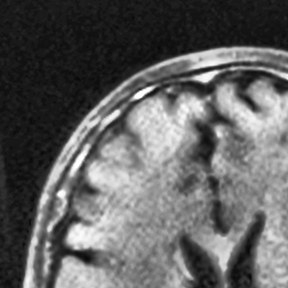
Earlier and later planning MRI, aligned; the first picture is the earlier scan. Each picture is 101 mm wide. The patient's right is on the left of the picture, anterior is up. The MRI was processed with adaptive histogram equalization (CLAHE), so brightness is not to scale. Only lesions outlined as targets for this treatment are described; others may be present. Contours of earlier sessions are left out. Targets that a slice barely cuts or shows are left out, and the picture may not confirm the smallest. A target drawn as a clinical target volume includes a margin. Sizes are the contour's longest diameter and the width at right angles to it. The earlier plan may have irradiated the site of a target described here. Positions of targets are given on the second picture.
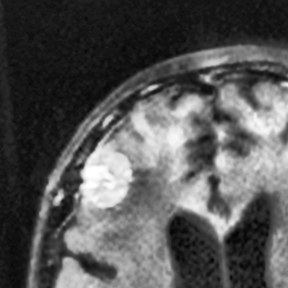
{"target 1": "new metastasis in the right frontal lobe, 25 x 17 mm, not a target earlier"}